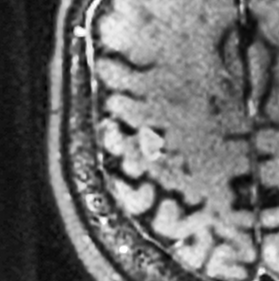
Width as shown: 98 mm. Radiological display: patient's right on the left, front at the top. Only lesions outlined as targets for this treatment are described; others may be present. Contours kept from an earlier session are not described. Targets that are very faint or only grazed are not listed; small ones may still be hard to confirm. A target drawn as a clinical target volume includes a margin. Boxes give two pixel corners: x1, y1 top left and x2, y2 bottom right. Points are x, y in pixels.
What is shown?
T1-weighted brain MRI for radiotherapy planning, transverse image, close-up.
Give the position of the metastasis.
A metastasis in the right precentral gyrus, 12 x 9 mm: box x1=139 y1=132 x2=162 y2=162.